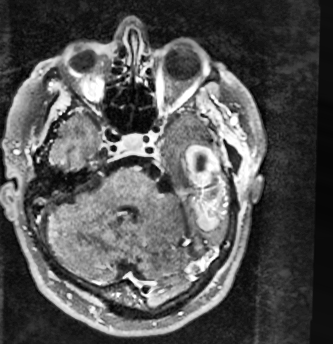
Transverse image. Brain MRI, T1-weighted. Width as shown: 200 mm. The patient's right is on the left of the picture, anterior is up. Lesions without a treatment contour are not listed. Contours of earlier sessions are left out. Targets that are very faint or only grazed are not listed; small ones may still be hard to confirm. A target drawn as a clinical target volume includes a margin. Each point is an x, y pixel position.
There is a clinical target volume in the left temporal lobe, 57 x 34 mm, at (208, 189). Brainstem: (133, 185). Position of the right eye: (84, 58). The left lens is at (179, 48).